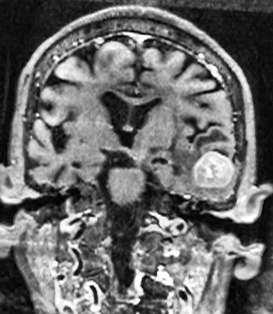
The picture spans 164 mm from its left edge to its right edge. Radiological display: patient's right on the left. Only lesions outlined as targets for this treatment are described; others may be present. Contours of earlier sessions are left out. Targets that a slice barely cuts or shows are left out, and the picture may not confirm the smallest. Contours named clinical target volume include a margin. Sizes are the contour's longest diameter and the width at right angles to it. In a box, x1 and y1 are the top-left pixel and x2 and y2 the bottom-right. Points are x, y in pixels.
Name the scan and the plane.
T1-weighted brain MRI for radiotherapy planning, coronal image.
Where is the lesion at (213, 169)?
A metastasis in the left temporal lobe measures 26 x 25 mm.